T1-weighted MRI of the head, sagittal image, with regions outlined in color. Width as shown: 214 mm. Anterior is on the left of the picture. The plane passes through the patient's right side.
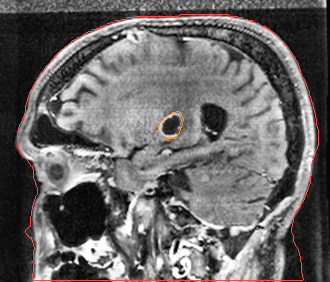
- Orange: the gross tumor volume (GTV) of a metastasis in the right thalamus.
- Red: the external contour of the head.